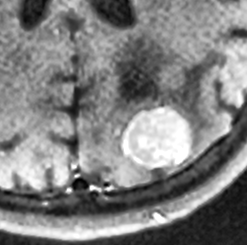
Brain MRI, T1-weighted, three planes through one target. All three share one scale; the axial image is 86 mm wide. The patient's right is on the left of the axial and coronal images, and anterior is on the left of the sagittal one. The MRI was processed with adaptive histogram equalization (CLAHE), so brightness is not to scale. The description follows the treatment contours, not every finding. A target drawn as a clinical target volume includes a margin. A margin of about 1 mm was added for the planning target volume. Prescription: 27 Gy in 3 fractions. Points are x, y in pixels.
Axial: 24 mm across and 21 mm from front to back, (155, 138).
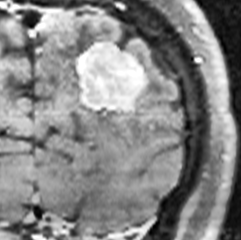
Coronal: 24 mm wide and 25 mm high.
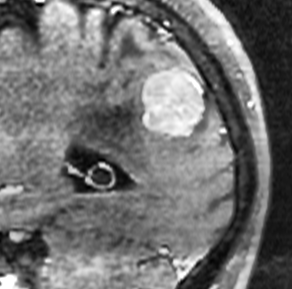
Sagittal: 22 mm from front to back and 25 mm high, (173, 102).
The metastasis in the left precuneus measures 25 mm from side to side, 22 mm from front to back and 25 mm in height, with a volume of 6.6 mL.